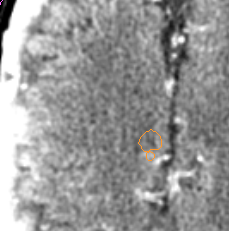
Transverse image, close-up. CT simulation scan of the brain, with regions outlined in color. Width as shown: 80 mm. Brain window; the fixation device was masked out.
- Orange: the gross tumor volume (GTV) of a metastasis on the right.
- Magenta: the external contour of the head.